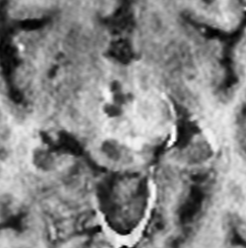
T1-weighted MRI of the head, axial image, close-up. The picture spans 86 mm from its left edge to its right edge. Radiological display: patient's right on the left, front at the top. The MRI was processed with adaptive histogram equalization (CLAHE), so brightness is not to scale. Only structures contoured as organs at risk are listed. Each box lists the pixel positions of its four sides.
{"left optic tract": "box left=153, top=83, right=174, bottom=104", "brainstem": "box left=56, top=87, right=185, bottom=174"}